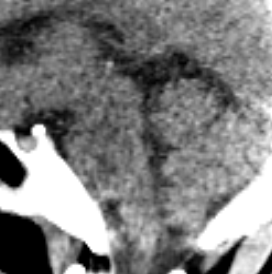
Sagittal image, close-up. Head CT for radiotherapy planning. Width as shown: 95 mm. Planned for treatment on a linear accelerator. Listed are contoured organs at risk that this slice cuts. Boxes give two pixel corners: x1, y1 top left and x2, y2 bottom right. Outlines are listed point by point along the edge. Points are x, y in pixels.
The optic chiasm is at outline 22,113 27,113 28,114 28,118 27,119 25,119 23,122 21,122 17,126 17,127 12,128 11,127 7,127 6,125 7,124 9,124 13,119 17,119. Position of the brainstem: box x1=59 y1=79 x2=158 y2=250.